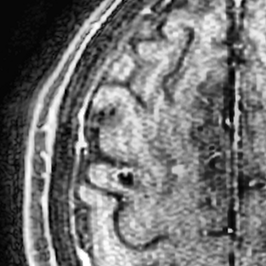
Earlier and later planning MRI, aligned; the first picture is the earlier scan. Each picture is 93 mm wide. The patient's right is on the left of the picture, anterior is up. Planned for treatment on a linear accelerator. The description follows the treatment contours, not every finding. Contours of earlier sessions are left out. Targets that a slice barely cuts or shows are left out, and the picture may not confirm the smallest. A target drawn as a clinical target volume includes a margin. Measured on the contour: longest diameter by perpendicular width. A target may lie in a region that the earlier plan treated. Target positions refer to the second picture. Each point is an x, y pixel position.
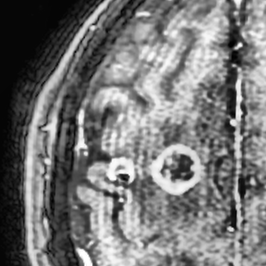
- On the later scan a metastasis in the right frontal lobe was outlined as a new target, 10 mm, position (121, 171); the earlier plan had no target here.
- On the later scan a metastasis in the right frontal lobe was outlined as a new target, 18 mm, position (177, 168); the earlier plan had no target here.